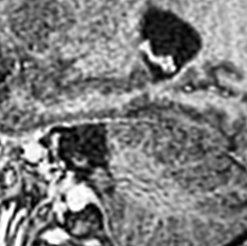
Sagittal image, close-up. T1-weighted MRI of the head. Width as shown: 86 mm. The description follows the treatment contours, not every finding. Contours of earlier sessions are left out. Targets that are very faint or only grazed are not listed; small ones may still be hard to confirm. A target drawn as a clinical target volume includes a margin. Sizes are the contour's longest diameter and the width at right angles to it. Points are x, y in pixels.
A lesion in the left internal auditory canal measures 9 x 6 mm; position: (84, 162).